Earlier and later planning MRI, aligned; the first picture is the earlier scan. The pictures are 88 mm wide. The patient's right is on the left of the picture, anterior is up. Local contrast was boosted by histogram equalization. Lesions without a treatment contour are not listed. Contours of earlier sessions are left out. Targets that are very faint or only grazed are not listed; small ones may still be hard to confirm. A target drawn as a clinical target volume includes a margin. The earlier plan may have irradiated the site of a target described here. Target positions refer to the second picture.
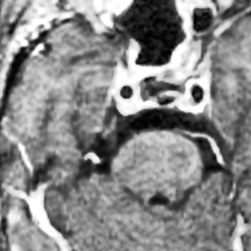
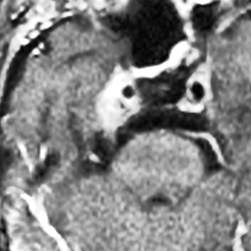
Findings: On the later scan the tumor at the right skull base was outlined again, 20 x 16 mm. Its outlined volume was 0.81 mL in the earlier plan and is 3.5 mL now.